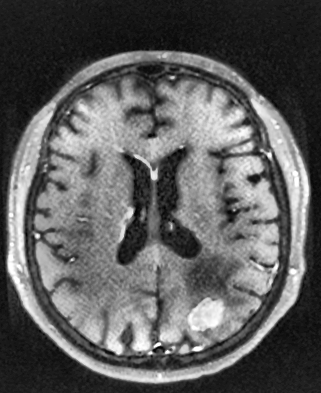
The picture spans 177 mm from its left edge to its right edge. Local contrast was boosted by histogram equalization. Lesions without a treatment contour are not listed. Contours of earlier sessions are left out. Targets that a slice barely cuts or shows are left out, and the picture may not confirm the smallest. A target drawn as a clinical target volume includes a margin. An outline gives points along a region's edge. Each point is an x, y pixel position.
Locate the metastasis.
A metastasis in the left precuneus, 25 x 19 mm: outline (209, 296) (223, 298) (227, 306) (223, 326) (210, 331) (192, 332) (188, 325) (189, 313) (204, 297).
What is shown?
Planning MRI of the brain, T1, axial image.